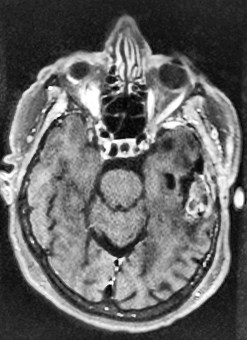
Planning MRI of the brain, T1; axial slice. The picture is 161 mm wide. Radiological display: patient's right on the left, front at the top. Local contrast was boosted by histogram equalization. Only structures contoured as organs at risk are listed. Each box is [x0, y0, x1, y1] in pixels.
Right eye: box [69, 59, 92, 82]. Left eye: box [154, 59, 192, 92]. Position of the brainstem: box [100, 169, 142, 208].